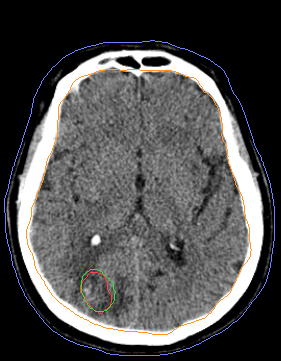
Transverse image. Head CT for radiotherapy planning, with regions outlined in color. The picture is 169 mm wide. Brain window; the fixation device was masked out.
- Red: the gross tumor volume (GTV) of a metastasis in the right parieto-occipital region.
- Green: the contour of a metastasis in the right parieto-occipital region, treated in an earlier session.
- Orange: the brain.
- Blue: the external contour of the head.